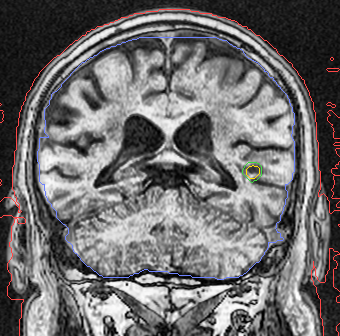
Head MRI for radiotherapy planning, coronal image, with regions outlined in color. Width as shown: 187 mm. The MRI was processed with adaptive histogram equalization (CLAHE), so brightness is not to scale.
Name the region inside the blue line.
The brain.
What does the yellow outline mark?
The gross tumor volume (GTV) of a metastasis in the left temporal lobe.
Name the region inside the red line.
The external contour of the head.
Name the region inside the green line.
The planning target volume (PTV).